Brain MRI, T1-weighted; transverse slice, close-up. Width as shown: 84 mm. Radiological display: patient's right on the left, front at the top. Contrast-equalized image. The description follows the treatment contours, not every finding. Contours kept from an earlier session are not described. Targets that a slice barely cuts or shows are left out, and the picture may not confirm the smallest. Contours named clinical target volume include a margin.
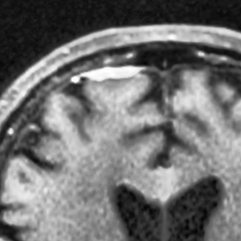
There is a metastasis in the right frontal lobe, 23 x 4 mm.